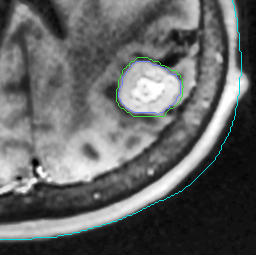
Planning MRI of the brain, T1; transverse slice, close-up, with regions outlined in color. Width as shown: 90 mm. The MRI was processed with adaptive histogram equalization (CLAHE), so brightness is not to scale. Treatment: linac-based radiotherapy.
{"blue": "the gross tumor volume (GTV) of a metastasis in the left parietal lobe", "green": "the combined planning target volume of several targets", "cyan": "the external contour of the head"}